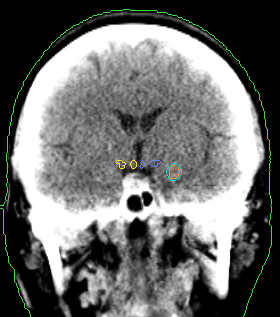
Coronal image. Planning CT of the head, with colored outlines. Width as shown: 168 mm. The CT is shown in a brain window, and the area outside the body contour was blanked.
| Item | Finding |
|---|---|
| Orange | the gross tumor volume (GTV) of a metastasis in the left temporal lobe |
| Cyan | the planning target volume (PTV) |
| Blue | the left optic tract |
| Yellow | the right optic tract |
| Green | the external contour of the head |